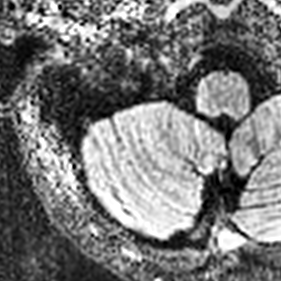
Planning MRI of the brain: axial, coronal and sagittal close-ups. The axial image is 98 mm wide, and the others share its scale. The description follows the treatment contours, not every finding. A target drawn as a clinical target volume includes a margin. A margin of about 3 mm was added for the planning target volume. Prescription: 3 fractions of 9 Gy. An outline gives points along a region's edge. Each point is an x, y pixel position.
Axial: 3 mm across and 3 mm from front to back, outline 148,133 155,137 155,143 146,143.
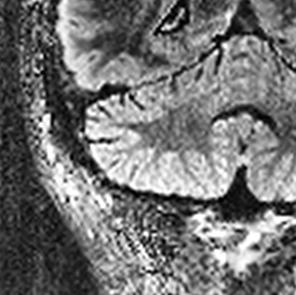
Coronal: 3 mm wide and 3 mm high.
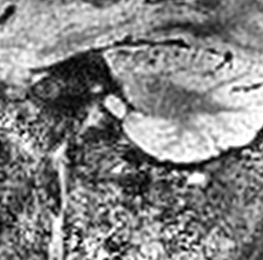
Sagittal: 3 mm from front to back and 3 mm high.
Findings: The metastasis in the right cerebellar hemisphere measures 3 mm from side to side, 3 mm from front to back and 3 mm in height, with a volume of 0.018 mL.